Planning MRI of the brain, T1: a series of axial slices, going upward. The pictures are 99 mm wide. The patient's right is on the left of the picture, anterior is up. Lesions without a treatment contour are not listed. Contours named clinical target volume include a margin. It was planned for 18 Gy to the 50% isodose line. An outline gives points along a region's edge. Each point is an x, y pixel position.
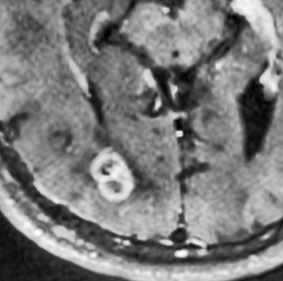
Axial: 15 mm across and 18 mm from front to back.
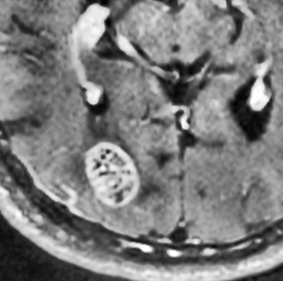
Axial: 20 mm across and 23 mm from front to back, outline 99,141 117,146 140,177 134,199 114,210 93,195 85,176 82,154.
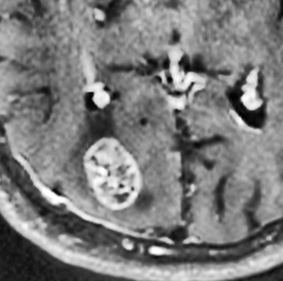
Axial: 20 mm across and 25 mm from front to back.
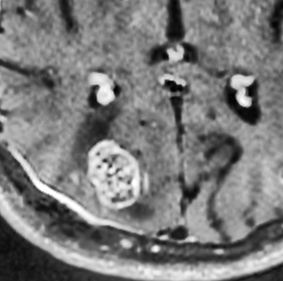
Axial: 18 mm across and 24 mm from front to back, outline 103,141 117,144 137,162 139,192 134,203 124,209 102,207 87,180 87,154.
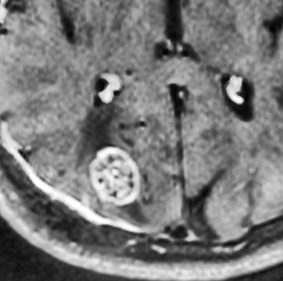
Axial: 17 mm across and 20 mm from front to back, outline 103,147 124,150 138,166 138,201 122,207 95,199 88,164.
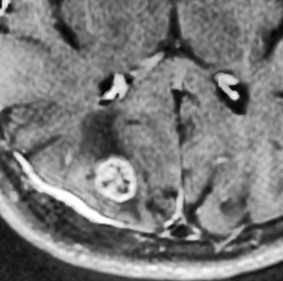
Axial: 14 mm across and 16 mm from front to back, outline 110,157 128,162 134,170 134,195 125,202 112,202 95,189 96,164.
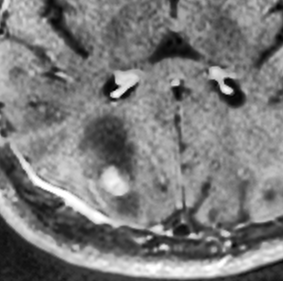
Axial: 9 mm across and 9 mm from front to back.
- Target: a metastasis in the right parieto-occipital region, 20 x 25 x 22 mm (transverse, anteroposterior, craniocaudal), 5.3 mL.